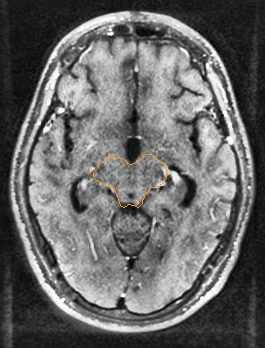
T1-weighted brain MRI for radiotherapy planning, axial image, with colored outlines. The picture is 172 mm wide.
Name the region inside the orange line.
The brainstem.